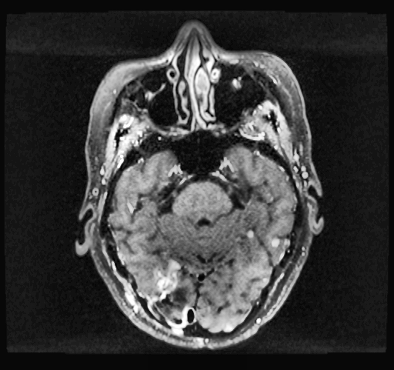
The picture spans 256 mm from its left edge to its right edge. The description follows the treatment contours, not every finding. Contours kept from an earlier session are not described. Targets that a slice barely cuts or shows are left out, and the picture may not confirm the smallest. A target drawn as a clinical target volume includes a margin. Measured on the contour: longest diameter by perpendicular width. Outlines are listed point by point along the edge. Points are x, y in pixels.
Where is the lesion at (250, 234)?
There is a metastasis on the left, 5 mm.
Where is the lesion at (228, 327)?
There is a metastasis in the left occipital region, 6 mm.
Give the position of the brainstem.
outline (208, 181) (223, 188) (229, 196) (231, 211) (218, 219) (196, 221) (177, 216) (174, 205) (181, 191)
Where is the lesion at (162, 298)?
A surgical cavity on the right measures 42 x 25 mm.